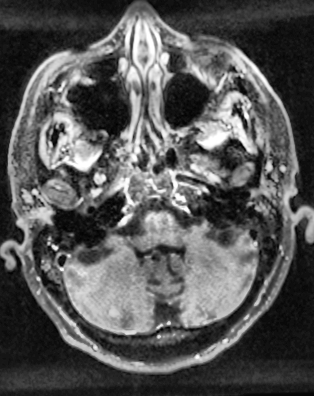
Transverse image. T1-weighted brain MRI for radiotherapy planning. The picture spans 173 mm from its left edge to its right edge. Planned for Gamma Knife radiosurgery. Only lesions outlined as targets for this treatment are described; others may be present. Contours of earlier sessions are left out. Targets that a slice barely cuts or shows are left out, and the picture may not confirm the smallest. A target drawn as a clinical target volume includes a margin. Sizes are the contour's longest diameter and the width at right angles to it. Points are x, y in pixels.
- A metastasis in the right cerebellar hemisphere, 6 x 4 mm: (113, 312).